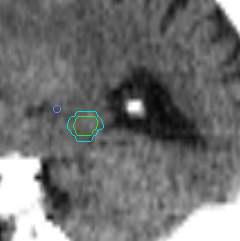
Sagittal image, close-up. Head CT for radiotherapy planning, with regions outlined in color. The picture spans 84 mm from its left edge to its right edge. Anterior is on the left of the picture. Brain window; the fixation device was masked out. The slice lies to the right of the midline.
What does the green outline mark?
The gross tumor volume (GTV) of a metastasis in the right hippocampus.
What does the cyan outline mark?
The planning target volume (PTV).
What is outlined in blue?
The brainstem.